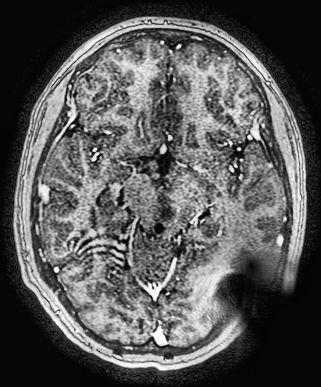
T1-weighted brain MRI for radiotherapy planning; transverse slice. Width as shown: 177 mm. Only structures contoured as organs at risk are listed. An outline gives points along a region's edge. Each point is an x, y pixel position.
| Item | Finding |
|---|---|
| Right optic tract | outline (153, 157) (159, 157) (161, 159) (161, 173) (156, 175) (152, 167) (139, 172) (140, 167) |